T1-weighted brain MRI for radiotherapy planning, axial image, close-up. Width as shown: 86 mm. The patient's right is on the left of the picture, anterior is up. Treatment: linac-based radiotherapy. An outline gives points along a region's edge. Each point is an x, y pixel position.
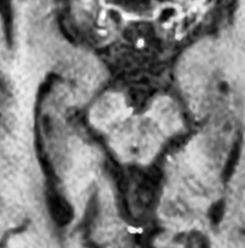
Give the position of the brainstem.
outline 108,94 124,94 139,120 153,97 178,104 182,134 151,168 118,165 107,140 90,126 94,105